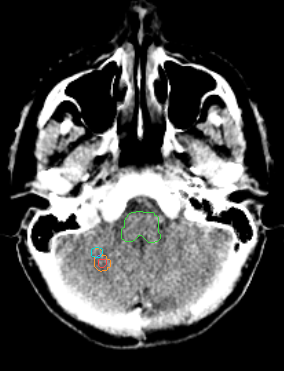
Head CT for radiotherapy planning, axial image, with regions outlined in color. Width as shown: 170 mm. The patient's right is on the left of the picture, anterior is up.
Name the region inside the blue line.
The planning target volume (PTV).
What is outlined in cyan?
The planning target volume (PTV).
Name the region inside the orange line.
The combined planning target volume of several targets.
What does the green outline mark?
The brainstem.
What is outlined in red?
The gross tumor volume (GTV) of a metastasis in the right cerebellar hemisphere.